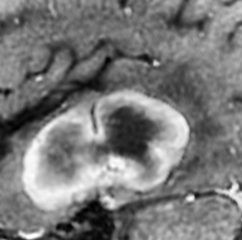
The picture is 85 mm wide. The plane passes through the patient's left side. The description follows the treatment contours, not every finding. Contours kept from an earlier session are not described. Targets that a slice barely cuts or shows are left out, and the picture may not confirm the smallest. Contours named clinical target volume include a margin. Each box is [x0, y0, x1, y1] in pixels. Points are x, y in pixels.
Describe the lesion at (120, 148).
A clinical target volume in the left temporal lobe measures 62 x 38 mm.
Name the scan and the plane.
Planning MRI of the brain, T1; sagittal slice, close-up.